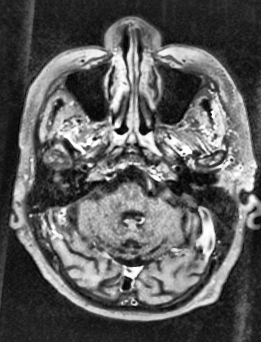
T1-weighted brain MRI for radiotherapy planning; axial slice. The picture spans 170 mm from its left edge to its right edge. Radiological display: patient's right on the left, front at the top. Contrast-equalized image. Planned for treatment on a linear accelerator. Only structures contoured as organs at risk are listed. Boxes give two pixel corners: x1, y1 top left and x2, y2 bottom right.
Findings: Position of the brainstem: box x1=110 y1=180 x2=153 y2=210.